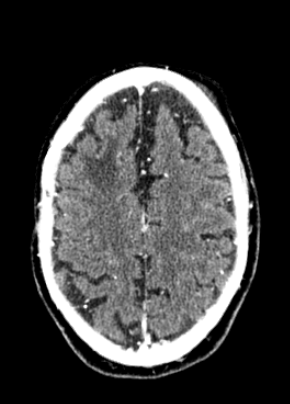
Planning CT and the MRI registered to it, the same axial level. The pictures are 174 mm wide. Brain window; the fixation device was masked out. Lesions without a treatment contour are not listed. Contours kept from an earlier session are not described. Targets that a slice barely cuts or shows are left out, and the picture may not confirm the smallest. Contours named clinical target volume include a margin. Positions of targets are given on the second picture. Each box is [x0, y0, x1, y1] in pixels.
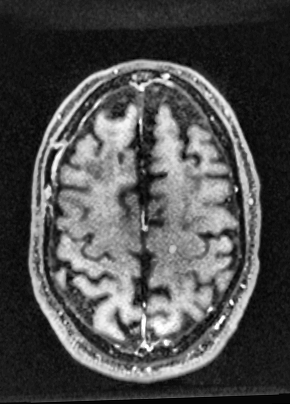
There is a metastasis in the left frontal lobe, 4 mm, at box [171, 247, 176, 252].